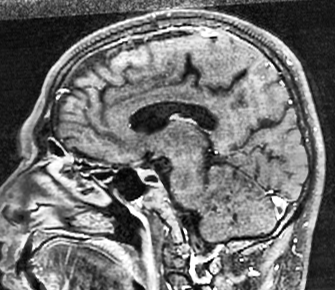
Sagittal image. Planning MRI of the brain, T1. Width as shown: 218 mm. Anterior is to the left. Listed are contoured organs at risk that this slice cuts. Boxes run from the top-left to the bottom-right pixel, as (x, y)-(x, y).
Brainstem: box (165, 150)-(208, 211).